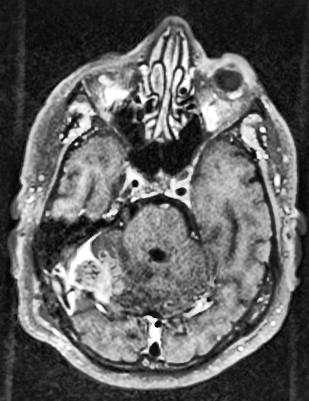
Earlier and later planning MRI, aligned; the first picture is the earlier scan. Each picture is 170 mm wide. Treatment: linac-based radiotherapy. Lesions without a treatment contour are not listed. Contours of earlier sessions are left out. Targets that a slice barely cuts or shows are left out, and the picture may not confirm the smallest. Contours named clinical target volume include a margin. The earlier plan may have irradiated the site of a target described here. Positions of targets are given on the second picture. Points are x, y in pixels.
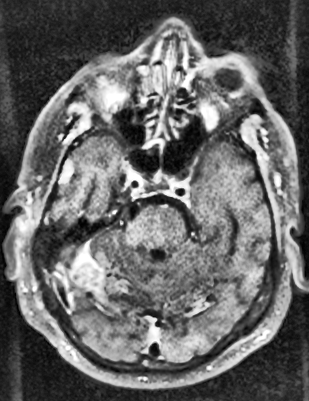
Findings: On the later scan a metastasis in the right temporal lobe was outlined as a new target, 14 x 7 mm, position (67, 171); the earlier plan had no target here.